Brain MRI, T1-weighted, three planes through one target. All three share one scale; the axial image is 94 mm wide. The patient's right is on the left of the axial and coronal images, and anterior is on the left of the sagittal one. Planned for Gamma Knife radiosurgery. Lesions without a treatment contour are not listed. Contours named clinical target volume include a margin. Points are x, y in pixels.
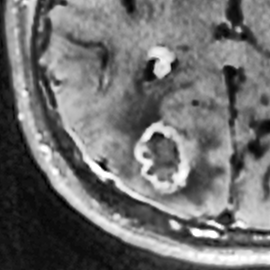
Axial: 18 mm across and 24 mm from front to back.
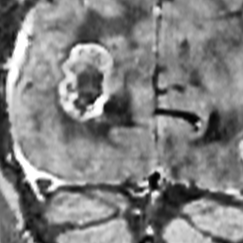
Coronal: 19 mm wide and 27 mm high, (82, 91).
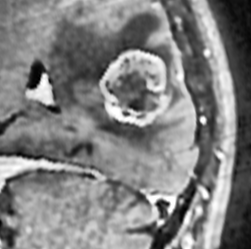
Sagittal: 25 mm from front to back and 26 mm high.
Target: a metastasis in the right parieto-occipital region, 19 x 25 x 27 mm (transverse, anteroposterior, craniocaudal), 5.7 mL.